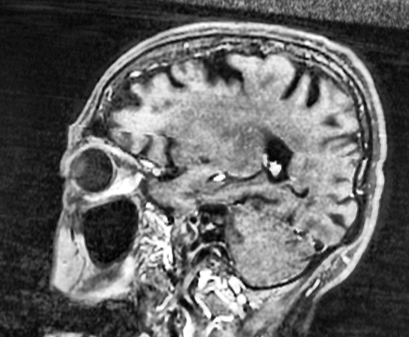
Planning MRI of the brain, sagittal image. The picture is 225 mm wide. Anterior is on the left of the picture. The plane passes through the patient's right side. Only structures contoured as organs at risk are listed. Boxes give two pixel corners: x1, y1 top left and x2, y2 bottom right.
Position of the right eye: box x1=62 y1=143 x2=112 y2=192. Position of the right lens: box x1=72 y1=161 x2=80 y2=172.